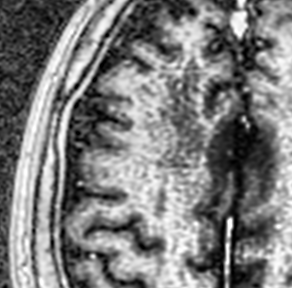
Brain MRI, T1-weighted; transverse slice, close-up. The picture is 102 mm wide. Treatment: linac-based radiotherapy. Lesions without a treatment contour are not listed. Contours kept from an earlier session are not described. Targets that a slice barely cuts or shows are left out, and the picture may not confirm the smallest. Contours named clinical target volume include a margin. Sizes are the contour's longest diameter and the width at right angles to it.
{"target": "clinical target volume on the right, 46 x 31 mm"}